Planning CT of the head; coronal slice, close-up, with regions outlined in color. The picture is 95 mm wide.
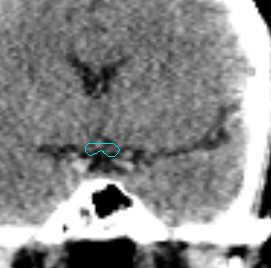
- Cyan: the optic chiasm.